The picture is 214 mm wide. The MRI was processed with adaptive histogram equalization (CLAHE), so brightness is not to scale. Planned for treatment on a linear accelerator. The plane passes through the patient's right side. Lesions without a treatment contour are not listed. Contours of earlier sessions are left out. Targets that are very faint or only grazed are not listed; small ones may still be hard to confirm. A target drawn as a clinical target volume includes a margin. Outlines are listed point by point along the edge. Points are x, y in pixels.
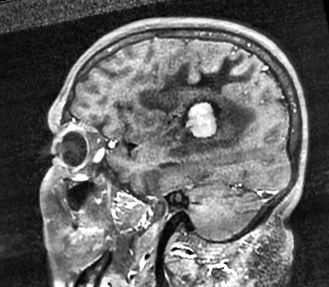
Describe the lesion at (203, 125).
There is a metastasis on the right, 24 x 21 mm.
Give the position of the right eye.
outline (68, 129) (85, 132) (92, 142) (92, 156) (87, 164) (74, 169) (62, 166) (53, 154) (54, 140)
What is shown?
T1-weighted brain MRI for radiotherapy planning; sagittal slice.